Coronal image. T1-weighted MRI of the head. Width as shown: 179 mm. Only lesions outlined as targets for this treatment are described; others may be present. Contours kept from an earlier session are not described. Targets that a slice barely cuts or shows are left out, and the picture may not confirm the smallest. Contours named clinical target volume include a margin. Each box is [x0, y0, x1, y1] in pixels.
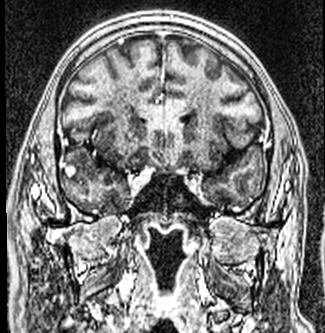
Findings: A metastasis in the right temporal lobe, 11 x 9 mm: box [63, 165, 80, 183].
Impression: Metastasis in the right temporal lobe.